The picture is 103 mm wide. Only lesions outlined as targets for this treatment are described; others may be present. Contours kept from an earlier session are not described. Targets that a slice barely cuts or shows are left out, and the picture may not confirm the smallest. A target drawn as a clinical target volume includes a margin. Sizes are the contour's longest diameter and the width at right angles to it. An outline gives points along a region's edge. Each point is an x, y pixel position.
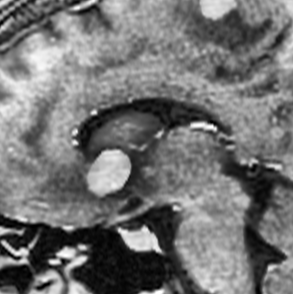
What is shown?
Planning MRI of the brain, T1, sagittal image, close-up.
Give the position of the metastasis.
A metastasis in the corpus callosum, 18 x 14 mm: outline 104,149 118,149 126,154 130,175 114,192 91,192 92,185 87,179 89,160.
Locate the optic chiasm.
outline 144,201 144,205 136,208 128,214 124,216 116,216 117,212 123,211 125,207 130,207 134,203 141,203